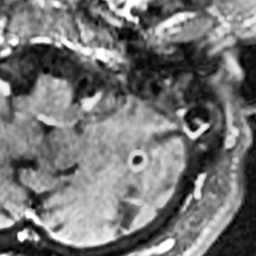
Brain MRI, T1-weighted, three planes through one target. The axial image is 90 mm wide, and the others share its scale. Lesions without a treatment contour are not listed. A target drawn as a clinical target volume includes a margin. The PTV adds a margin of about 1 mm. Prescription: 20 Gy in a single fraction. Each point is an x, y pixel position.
Axial: 7 mm across and 8 mm from front to back, (139, 160).
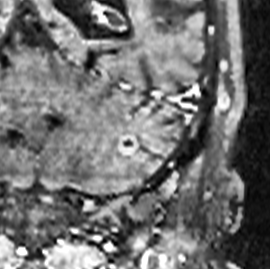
Coronal: 7 mm wide and 8 mm high.
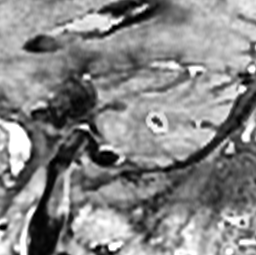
Sagittal: 8 mm from front to back and 8 mm high, (155, 123).
The metastasis in the left cerebellar hemisphere measures 8 mm from side to side, 8 mm from front to back and 8 mm in height, with a volume of 0.22 mL.